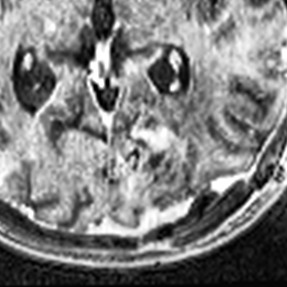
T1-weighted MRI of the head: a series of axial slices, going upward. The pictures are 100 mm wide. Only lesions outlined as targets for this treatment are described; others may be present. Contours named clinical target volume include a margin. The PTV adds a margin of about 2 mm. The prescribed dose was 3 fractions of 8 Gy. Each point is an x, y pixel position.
Axial: 24 mm across and 25 mm from front to back, (149, 148).
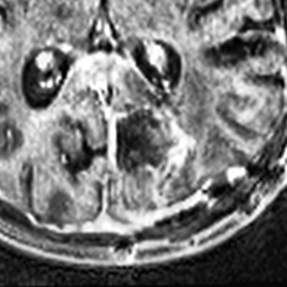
Axial: 29 mm across and 46 mm from front to back, (150, 157).
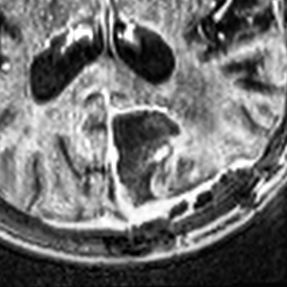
Axial: 32 mm across and 43 mm from front to back, (147, 150).
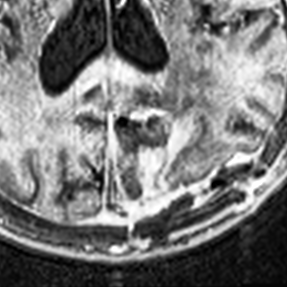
Axial: 30 mm across and 40 mm from front to back, (148, 147).
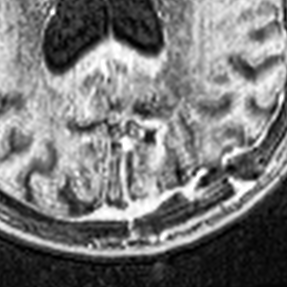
Axial: 26 mm across and 38 mm from front to back, (143, 146).
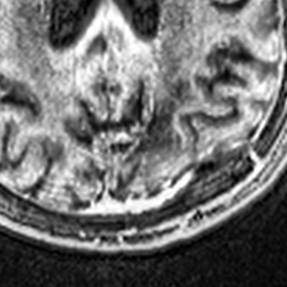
Axial: 13 mm across and 29 mm from front to back, (138, 184).
The clinical target volume around a surgical cavity in the left parieto-occipital region measures 34 mm from side to side, 48 mm from front to back and 37 mm in height, with a volume of 27.0 mL.